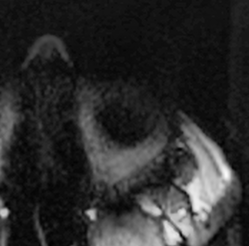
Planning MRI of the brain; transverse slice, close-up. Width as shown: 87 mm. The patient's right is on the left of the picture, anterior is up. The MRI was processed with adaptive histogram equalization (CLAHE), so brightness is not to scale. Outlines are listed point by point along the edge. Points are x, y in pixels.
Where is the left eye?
outline (119, 83) (151, 83) (167, 99) (167, 132) (153, 146) (132, 152) (104, 133) (104, 98)